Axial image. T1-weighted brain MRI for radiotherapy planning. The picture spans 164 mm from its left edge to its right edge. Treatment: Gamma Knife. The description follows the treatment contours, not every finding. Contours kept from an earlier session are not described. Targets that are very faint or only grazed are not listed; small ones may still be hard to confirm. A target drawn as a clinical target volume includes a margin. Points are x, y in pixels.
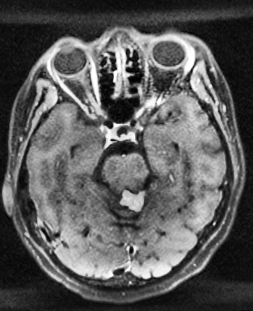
There is a metastasis in the left cerebellar hemisphere, 18 x 16 mm, at (135, 201). Position of the right eye: (71, 56). Right optic nerve: (97, 110). Left eye: (167, 52).